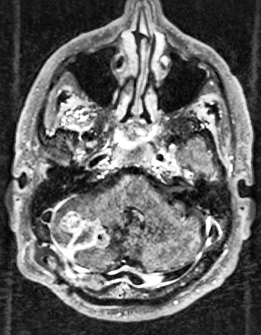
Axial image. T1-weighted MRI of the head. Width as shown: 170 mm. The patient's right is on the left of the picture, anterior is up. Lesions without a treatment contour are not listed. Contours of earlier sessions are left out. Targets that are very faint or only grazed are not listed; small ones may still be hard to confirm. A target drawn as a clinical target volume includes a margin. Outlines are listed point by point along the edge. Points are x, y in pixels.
{"target": "clinical target volume in the right posterior fossa, 35 x 34 mm, outline 69,210 82,216 100,218 110,235 108,245 103,248 81,249 68,261 65,248 70,236 60,229 59,223"}